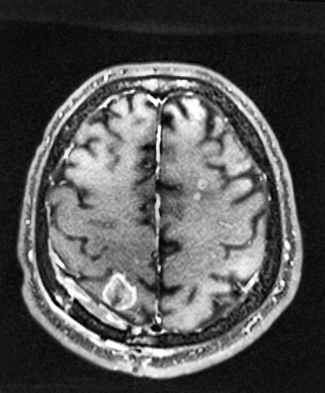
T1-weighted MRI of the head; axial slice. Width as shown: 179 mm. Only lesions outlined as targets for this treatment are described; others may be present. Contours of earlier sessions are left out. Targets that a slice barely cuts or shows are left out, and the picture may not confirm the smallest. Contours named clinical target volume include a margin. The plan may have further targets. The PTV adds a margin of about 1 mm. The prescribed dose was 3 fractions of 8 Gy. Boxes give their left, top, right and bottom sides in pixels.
A metastasis in the right parietal lobe measures 24 x 21 mm; position: box left=101, top=272, right=140, bottom=312.
The plan has a single target. Target: a metastasis in the right parietal lobe, 21 x 24 x 23 mm (transverse, anteroposterior, craniocaudal), 5.2 mL.